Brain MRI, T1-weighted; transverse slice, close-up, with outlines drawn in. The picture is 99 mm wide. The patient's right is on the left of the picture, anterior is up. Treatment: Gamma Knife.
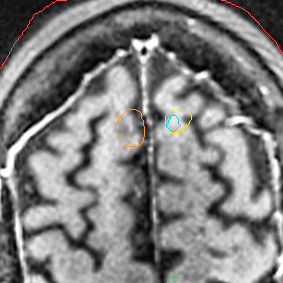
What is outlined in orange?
A prescription isodose surface of an earlier Gamma Knife session.
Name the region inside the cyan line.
The contour of a metastasis in the left superior frontal lobe, treated in an earlier session.
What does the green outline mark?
A prescription isodose surface of an earlier Gamma Knife session.
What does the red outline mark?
The external contour of the head.
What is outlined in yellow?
A prescription isodose surface of an earlier Gamma Knife session.